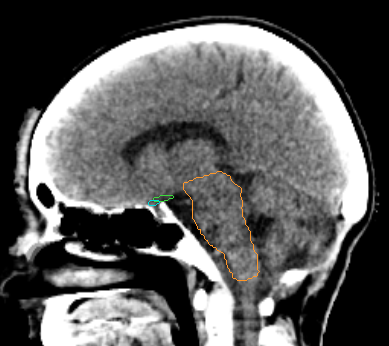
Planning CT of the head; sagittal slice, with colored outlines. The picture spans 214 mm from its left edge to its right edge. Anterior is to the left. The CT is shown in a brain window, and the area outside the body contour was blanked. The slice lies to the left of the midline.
- Green: the optic chiasm.
- Cyan: the left optic nerve.
- Orange: the brainstem.